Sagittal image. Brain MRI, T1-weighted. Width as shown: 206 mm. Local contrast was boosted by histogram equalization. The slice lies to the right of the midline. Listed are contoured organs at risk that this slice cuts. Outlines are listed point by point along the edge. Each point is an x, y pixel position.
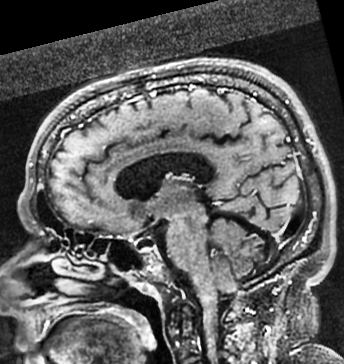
- The brainstem is at outline 189,206 200,206 210,218 205,258 214,301 200,300 187,275 178,271 168,253 169,229 162,215.
- Optic chiasm: (150, 227).